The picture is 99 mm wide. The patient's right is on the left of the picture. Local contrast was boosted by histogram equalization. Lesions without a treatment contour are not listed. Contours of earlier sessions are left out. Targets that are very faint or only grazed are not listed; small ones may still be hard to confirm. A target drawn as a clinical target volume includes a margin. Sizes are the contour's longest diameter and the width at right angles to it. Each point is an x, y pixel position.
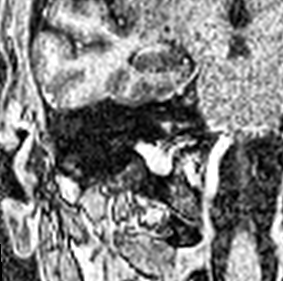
Planning MRI of the brain, T1, coronal image, close-up. A lesion in the right internal auditory canal, 17 x 7 mm: (160, 125).